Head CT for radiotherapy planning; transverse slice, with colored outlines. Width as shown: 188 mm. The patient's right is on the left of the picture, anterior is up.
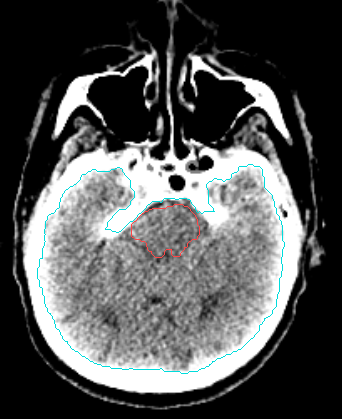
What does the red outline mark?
The brainstem.
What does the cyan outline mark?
The brain.